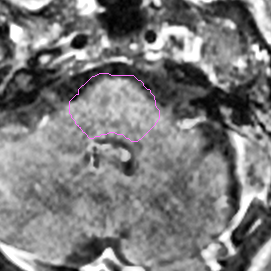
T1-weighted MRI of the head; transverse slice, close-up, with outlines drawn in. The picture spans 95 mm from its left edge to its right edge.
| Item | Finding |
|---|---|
| Magenta | the brainstem |